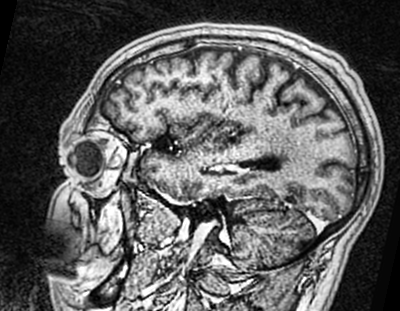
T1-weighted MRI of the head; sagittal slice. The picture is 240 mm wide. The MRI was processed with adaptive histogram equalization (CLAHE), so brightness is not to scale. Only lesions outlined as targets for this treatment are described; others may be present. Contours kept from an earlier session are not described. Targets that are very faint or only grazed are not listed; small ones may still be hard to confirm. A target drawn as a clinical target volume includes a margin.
Findings: A metastasis of 7 x 6 mm lies in the left cerebellar hemisphere.
Impression: Metastasis in the left cerebellar hemisphere.